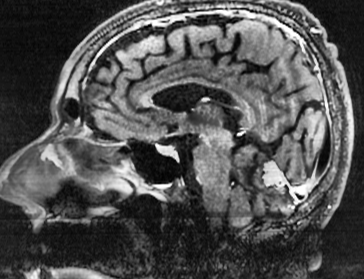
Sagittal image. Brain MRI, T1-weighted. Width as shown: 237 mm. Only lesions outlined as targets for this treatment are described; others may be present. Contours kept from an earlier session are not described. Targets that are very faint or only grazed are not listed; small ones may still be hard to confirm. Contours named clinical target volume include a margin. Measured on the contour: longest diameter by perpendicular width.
There is a metastasis in the cerebellum, 21 x 16 mm.